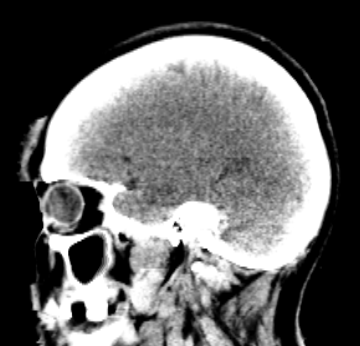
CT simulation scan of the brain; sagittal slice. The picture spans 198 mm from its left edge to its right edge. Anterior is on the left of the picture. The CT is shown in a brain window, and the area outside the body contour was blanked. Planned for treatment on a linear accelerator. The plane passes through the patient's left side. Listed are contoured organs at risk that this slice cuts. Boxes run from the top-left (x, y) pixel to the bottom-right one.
- Left eye: box (43, 183) to (86, 225).
- Position of the left lens: box (45, 201) to (55, 212).